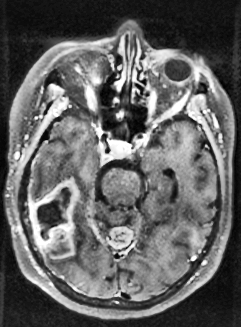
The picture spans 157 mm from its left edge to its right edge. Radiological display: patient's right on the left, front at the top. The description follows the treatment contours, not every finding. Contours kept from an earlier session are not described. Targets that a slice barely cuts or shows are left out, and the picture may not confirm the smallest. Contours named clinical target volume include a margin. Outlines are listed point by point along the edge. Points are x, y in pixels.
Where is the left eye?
outline 170,55 186,56 194,64 195,77 188,83 171,84 164,77 162,64
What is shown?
Transverse image. T1-weighted MRI of the head.
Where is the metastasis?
There is a metastasis in the cerebellar vermis, 19 x 15 mm, at outline 118,227 130,229 134,234 134,239 128,247 122,250 114,250 107,244 106,239 111,231.
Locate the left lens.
outline 176,57 182,57 186,61 185,63 178,62 176,61